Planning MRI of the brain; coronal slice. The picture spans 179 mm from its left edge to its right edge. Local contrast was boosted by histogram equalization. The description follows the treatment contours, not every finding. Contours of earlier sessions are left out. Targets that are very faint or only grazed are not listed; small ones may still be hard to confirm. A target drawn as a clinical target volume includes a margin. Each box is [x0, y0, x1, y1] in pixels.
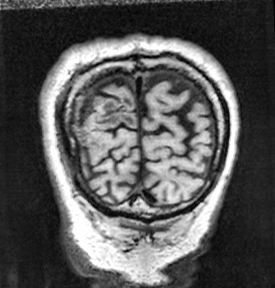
A metastasis in the right parieto-occipital region, 20 x 15 mm: box [107, 98, 135, 118].